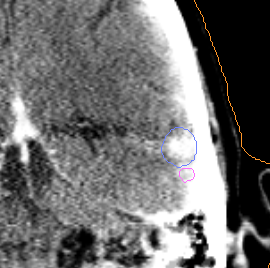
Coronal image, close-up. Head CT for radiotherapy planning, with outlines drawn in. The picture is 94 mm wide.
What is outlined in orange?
The external contour of the head.
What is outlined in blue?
The gross tumor volume (GTV) of a metastasis in the left posterior temporal lobe.
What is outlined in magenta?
The gross tumor volume (GTV) of a metastasis in the left posterior temporal lobe.